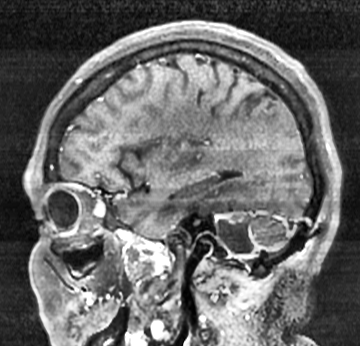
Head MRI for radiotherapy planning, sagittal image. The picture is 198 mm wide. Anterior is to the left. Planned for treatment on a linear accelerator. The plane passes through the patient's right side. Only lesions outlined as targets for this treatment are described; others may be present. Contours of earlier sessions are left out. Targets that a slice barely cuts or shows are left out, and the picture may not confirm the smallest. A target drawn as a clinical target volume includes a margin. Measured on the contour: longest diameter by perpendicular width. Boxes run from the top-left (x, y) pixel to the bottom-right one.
There is a clinical target volume around a surgical cavity in the right cerebellar hemisphere, 32 x 26 mm, at box (215, 216) to (266, 263). Position of the right eye: box (41, 187) to (83, 229). Right lens: box (42, 201) to (52, 217).